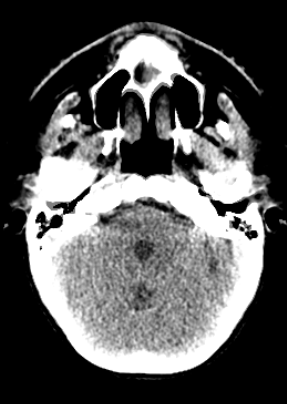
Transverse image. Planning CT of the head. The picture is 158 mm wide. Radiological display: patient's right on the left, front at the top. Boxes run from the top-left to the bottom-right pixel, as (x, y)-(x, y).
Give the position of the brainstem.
box (115, 206)-(173, 244)